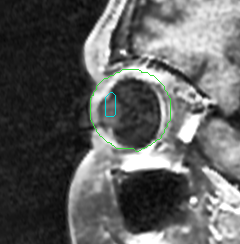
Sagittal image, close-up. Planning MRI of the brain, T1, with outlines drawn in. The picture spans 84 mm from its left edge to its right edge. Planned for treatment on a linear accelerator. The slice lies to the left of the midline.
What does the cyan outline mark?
The left lens.
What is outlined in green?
The left eye.